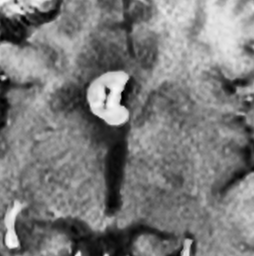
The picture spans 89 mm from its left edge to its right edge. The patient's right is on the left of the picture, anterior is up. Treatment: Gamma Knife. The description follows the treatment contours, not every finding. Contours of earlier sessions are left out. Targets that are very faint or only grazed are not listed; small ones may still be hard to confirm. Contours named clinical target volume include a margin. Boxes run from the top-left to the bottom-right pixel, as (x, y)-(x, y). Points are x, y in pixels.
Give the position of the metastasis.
A metastasis in the corpus callosum measures 20 x 15 mm; position: box (89, 69)-(132, 125).
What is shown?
Brain MRI, T1-weighted; axial slice, close-up.
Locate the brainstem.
box (51, 164)-(151, 232)